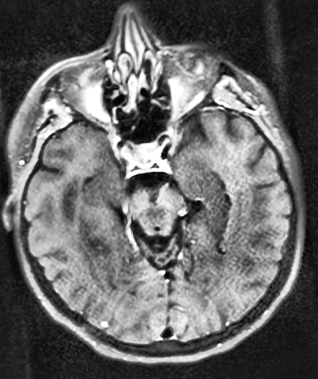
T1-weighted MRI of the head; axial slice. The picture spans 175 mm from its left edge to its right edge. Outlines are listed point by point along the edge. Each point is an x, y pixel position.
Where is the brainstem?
outline (161, 187) (173, 188) (184, 206) (168, 236) (148, 239) (137, 221) (127, 215) (128, 202) (138, 190) (150, 192)